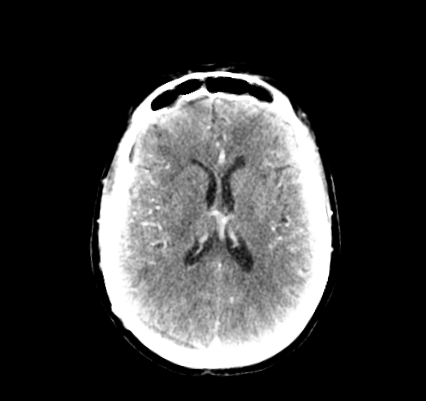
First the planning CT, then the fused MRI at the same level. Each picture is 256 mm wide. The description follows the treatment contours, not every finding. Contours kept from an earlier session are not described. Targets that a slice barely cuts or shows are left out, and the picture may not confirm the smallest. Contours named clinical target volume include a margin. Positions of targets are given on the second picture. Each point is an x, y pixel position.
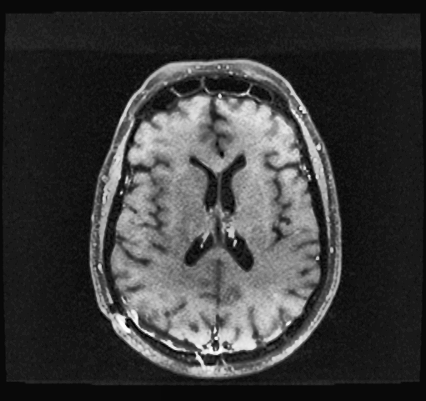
There is a metastasis in the left parietal lobe, 3 mm, at (275, 295).